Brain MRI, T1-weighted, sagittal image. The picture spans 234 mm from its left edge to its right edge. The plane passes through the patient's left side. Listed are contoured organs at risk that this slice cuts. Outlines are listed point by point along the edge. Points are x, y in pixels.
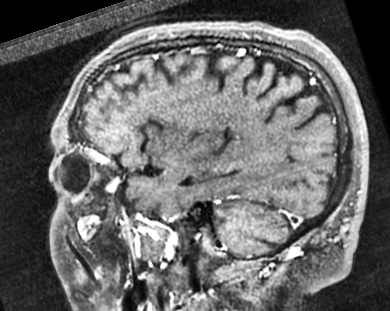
- Position of the left lens: outline 66,169 68,171 67,178 65,181 60,181 60,170.